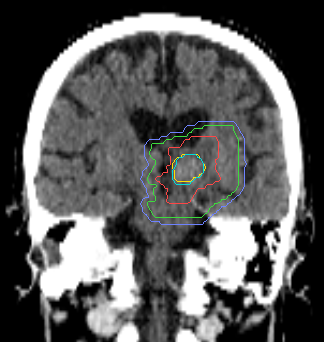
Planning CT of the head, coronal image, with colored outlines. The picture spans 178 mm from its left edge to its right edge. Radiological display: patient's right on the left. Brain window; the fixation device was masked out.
{"yellow": "the gross tumor volume (GTV) of a tumor on the left", "blue": "the planning target volume (PTV)", "green": "the clinical target volume (CTV)", "cyan": "the tumor volume as seen on PET", "red": "the region of high FLAIR signal"}